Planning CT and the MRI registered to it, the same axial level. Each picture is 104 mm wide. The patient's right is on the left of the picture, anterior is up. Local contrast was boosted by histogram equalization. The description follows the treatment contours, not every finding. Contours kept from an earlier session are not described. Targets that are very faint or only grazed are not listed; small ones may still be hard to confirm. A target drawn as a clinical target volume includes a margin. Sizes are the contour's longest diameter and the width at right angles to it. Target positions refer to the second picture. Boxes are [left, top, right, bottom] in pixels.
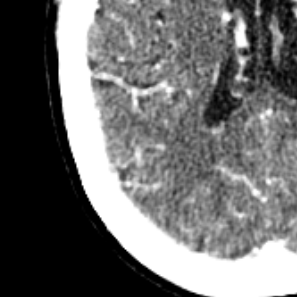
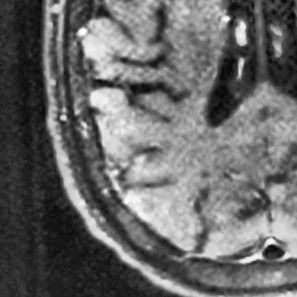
- A metastasis in the right temporo-occipital region, 3 mm: box [136, 157, 144, 165].